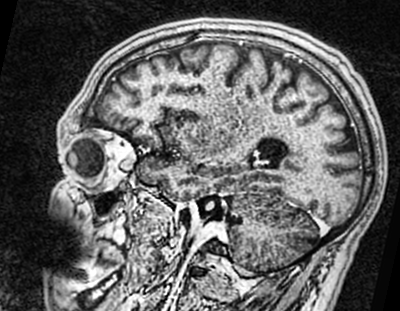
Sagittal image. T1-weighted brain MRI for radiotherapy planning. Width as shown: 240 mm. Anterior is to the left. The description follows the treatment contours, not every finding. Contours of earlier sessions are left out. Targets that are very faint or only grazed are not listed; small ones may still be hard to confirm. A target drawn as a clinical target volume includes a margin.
- A lesion of 8 mm lies in the left internal auditory canal.